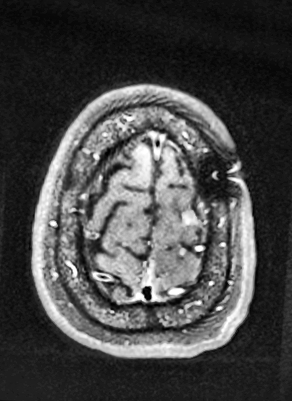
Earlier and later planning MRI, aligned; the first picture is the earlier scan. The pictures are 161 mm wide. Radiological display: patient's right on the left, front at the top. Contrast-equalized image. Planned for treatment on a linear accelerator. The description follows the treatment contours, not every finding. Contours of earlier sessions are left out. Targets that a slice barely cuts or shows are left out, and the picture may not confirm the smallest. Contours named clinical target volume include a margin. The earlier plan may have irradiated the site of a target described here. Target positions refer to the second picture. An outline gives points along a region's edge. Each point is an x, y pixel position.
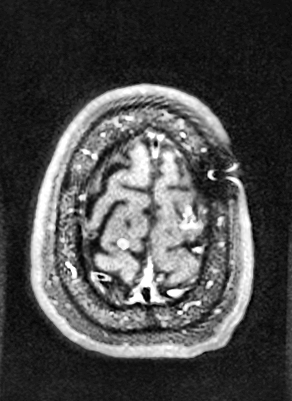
On the later scan a metastasis in the right superior frontal lobe was outlined as a new target, 7 mm, position outline 120,238 129,242 125,252 118,248 117,242; the earlier plan had no target here.